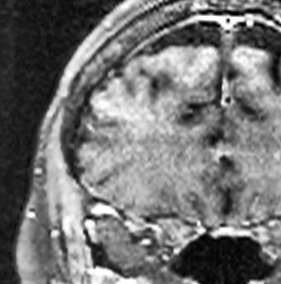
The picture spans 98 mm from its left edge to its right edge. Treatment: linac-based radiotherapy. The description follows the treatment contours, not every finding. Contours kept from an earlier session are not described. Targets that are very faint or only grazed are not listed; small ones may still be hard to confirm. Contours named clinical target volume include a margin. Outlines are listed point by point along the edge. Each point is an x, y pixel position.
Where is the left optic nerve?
outline (252, 225) (270, 225) (273, 231) (260, 231) (257, 228) (252, 228)
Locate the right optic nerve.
outline (178, 222) (190, 222) (194, 227) (191, 228) (188, 231) (170, 231) (169, 230) (170, 228) (175, 228) (177, 226)
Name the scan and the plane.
Brain MRI, T1-weighted; coronal slice, close-up.
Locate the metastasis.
A metastasis in the right frontal lobe, 4 mm: outline (99, 99) (108, 99) (110, 102) (109, 105) (99, 105).